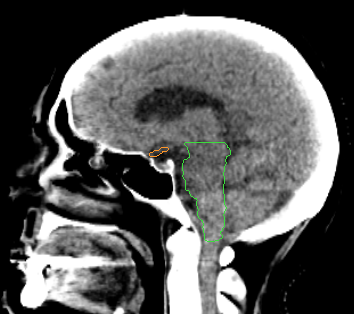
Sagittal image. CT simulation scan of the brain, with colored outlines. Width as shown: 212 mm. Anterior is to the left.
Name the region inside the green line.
The brainstem.
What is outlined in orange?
The optic chiasm.